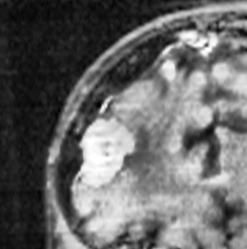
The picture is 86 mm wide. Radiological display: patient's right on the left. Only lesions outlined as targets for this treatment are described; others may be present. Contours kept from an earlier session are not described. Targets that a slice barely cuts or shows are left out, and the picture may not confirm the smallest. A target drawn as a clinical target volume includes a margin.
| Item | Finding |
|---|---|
| Study | T1-weighted brain MRI for radiotherapy planning, coronal image, close-up |
| Target | metastasis in the right frontal lobe, 26 x 19 mm |